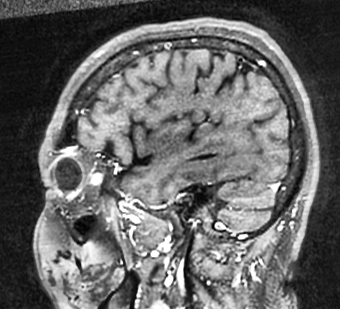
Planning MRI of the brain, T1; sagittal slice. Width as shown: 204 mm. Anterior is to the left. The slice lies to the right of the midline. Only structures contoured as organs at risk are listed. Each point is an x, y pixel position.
The right cochlea is at (188, 197). The right eye is at (67, 175).